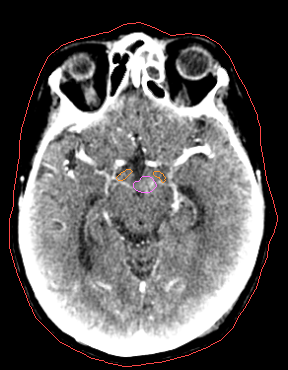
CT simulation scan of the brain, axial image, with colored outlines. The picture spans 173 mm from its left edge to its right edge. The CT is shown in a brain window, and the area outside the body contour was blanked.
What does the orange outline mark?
The optic apparatus.
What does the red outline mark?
The external contour of the head.
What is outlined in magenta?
The gross tumor volume (GTV) of a tumor on the left.